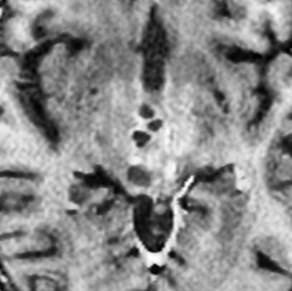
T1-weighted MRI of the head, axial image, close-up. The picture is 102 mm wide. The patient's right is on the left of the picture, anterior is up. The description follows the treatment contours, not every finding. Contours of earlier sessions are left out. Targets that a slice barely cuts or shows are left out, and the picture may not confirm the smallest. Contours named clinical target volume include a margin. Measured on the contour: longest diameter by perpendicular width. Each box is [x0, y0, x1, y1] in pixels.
- A tumor, 32 x 19 mm: box [122, 101, 176, 192].